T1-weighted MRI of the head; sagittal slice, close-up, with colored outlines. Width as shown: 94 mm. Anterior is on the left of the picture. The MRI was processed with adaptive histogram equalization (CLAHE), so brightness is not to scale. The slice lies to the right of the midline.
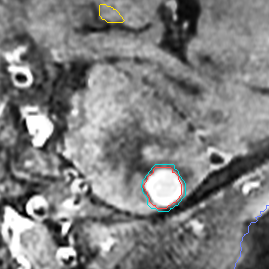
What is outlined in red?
The gross tumor volume (GTV) of a metastasis in the right cerebellar hemisphere.
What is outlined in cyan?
The planning target volume (PTV).
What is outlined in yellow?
The brainstem.
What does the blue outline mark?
The external contour of the head.